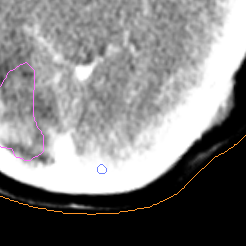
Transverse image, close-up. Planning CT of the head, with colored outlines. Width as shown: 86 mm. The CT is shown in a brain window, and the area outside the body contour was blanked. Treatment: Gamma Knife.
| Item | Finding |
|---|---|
| Blue | the gross tumor volume (GTV) of a metastasis in the left occipital region |
| Magenta | the target contour of a resection cavity on the right |
| Orange | the external contour of the head |